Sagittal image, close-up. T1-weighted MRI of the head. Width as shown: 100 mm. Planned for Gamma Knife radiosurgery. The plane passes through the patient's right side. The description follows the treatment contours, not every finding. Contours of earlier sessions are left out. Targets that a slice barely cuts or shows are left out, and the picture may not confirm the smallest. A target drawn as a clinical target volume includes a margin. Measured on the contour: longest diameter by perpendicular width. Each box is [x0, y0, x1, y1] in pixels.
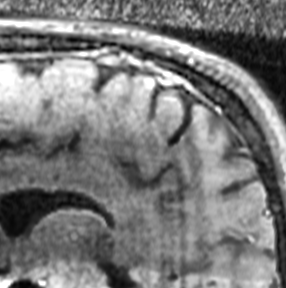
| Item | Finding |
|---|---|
| Target | metastasis in the right frontoparietal region, 5 mm, box [144, 79, 155, 89] |